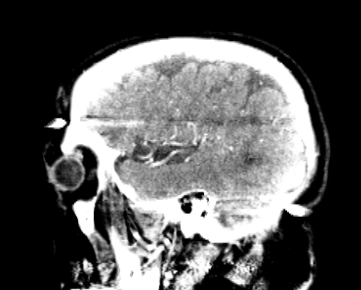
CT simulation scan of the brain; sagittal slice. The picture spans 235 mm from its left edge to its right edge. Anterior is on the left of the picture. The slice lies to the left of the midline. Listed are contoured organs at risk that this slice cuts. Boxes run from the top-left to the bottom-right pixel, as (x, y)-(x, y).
Position of the left eye: box (49, 155)-(86, 192).